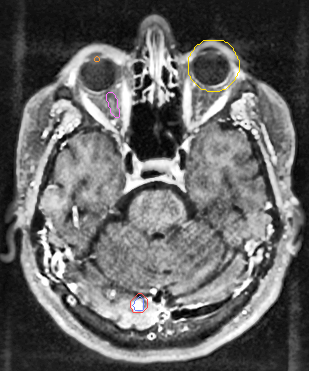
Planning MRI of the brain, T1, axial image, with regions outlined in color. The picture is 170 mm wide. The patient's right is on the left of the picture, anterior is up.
- Blue: the gross tumor volume (GTV) of a metastasis in the right occipital lobe.
- Red: the combined planning target volume of several targets.
- Orange: the right lens.
- Magenta: the right optic nerve.
- Yellow: the left eye.